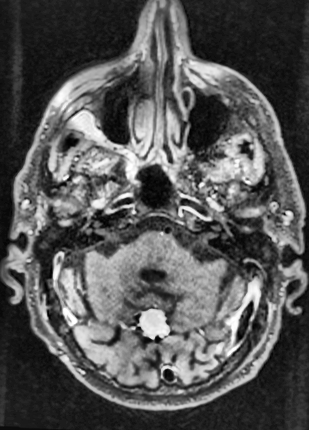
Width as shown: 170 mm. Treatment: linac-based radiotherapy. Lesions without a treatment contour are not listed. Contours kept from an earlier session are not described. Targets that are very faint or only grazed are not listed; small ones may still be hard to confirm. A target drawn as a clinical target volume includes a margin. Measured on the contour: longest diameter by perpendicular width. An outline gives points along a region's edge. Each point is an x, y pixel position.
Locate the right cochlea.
outline 95,224 100,224 101,225 101,228 96,231 94,229 94,225
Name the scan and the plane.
Axial image. T1-weighted brain MRI for radiotherapy planning.
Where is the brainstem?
outline 146,235 174,237 187,254 185,269 176,274 130,272 120,253
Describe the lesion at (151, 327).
There is a metastasis in the cerebellum, 22 x 20 mm.